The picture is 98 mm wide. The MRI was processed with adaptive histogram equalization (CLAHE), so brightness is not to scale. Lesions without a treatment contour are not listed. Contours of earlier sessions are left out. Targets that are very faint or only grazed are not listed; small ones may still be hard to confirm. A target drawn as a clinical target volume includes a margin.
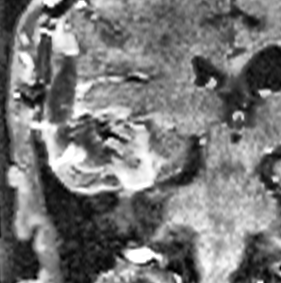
- Planning MRI of the brain, T1, coronal image, close-up.
- A resection cavity in the right temporal region measures 55 x 42 mm.